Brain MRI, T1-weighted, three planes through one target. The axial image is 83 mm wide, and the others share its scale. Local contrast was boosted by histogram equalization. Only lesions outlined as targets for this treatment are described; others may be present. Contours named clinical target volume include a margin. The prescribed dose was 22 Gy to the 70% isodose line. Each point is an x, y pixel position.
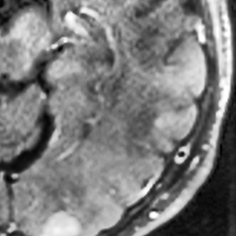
Axial: 4 mm across and 4 mm from front to back, (159, 123).
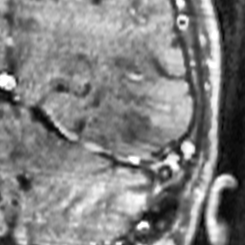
Coronal: 4 mm wide and 2 mm high.
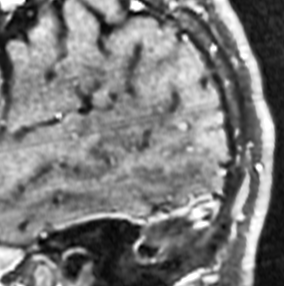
Sagittal: 4 mm from front to back and 2 mm high, (167, 169).
- The metastasis in the left temporal lobe measures 4 mm from side to side, 4 mm from front to back and 2 mm in height, with a volume of 0.02 mL.